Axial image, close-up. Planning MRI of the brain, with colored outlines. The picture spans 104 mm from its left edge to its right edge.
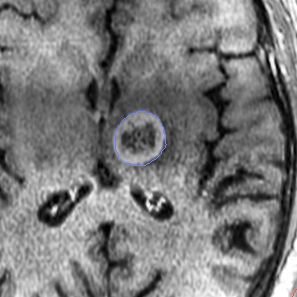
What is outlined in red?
The external contour of the head.
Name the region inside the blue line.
The gross tumor volume (GTV) of a metastasis in the left thalamus.